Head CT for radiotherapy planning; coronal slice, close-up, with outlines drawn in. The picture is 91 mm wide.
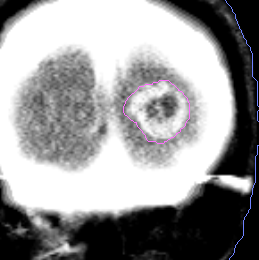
- Magenta: the gross tumor volume (GTV) of a metastasis in the left occipital lobe.
- Blue: the external contour of the head.